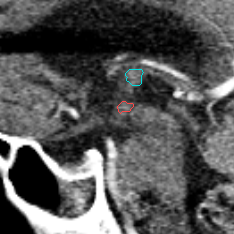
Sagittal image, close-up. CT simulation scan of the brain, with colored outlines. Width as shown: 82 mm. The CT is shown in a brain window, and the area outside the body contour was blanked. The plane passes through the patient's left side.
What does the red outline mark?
The gross tumor volume (GTV) of a tumor on the left.
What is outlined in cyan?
The gross tumor volume (GTV) of a tumor in or next to the ventricles.